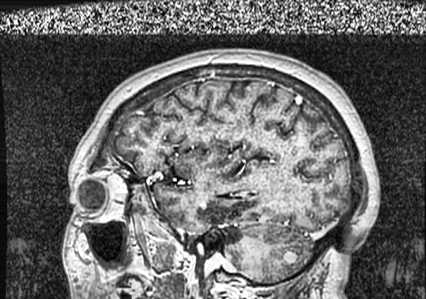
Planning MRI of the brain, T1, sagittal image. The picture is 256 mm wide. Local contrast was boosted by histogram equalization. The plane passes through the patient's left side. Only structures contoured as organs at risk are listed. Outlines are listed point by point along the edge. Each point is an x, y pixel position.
Findings: The left eye is at outline (84, 175) (99, 178) (108, 188) (105, 205) (94, 214) (78, 210) (72, 202) (72, 187).